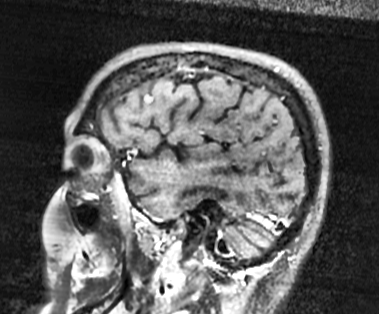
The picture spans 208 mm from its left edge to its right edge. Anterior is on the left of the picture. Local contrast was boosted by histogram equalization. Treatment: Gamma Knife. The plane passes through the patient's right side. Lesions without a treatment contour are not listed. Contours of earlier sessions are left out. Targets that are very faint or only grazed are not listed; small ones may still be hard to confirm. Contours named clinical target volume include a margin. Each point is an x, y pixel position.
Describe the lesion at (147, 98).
A metastasis in the right frontal lobe measures 6 x 5 mm.
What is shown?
T1-weighted brain MRI for radiotherapy planning, sagittal image.